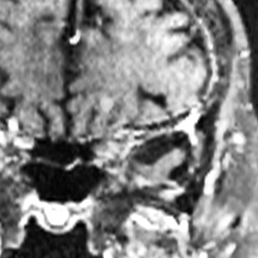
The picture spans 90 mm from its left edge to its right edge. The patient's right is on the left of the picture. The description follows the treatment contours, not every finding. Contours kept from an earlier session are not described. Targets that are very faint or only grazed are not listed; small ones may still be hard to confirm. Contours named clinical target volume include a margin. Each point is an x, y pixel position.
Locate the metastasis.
A metastasis in the left frontal lobe, 7 x 4 mm: (106, 103).
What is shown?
Coronal image, close-up. Brain MRI, T1-weighted.